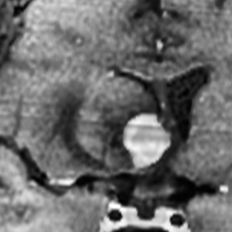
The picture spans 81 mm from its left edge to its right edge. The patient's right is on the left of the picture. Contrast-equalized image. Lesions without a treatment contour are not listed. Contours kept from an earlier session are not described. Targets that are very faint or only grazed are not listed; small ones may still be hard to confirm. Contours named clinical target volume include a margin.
T1-weighted brain MRI for radiotherapy planning, coronal image, close-up. There is a metastasis in or next to the ventricles, 19 x 16 mm.